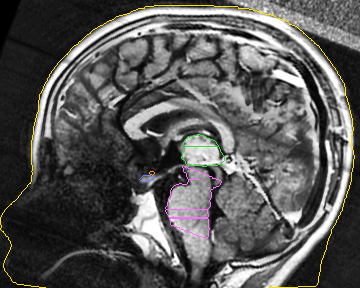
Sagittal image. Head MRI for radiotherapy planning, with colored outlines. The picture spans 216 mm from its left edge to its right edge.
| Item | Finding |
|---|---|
| Green | the gross tumor volume (GTV) of a tumor in or next to the ventricles |
| Orange | the left optic tract |
| Magenta | the brainstem |
| Blue | the optic chiasm |
| Yellow | the external contour of the head |